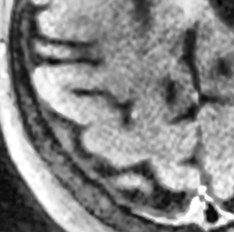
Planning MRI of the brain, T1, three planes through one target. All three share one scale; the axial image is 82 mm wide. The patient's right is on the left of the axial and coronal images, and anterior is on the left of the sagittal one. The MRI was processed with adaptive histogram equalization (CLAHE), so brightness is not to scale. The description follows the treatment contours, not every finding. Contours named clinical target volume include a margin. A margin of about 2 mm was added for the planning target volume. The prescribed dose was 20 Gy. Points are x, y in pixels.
Axial: 3 mm across and 3 mm from front to back, (132, 115).
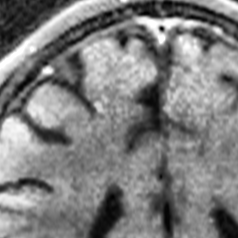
Coronal: 3 mm wide and 3 mm high.
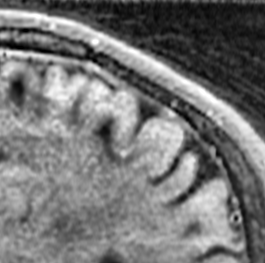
Sagittal: 3 mm from front to back and 3 mm high, (124, 158).
Target: a metastasis in the right precentral gyrus, 3 x 3 x 3 mm (transverse, anteroposterior, craniocaudal), 0.017 mL.